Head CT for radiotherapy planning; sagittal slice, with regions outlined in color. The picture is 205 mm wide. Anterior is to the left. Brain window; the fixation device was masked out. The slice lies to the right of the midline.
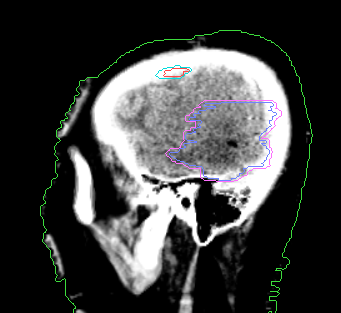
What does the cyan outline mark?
The planning target volume (PTV).
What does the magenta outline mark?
The planning target volume (PTV).
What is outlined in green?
The external contour of the head.
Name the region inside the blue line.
The target contour of a resection cavity in the right temporal region.
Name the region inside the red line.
The target contour of a surgical cavity in the right frontal region.